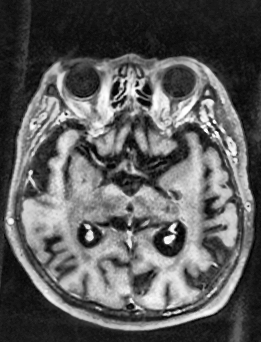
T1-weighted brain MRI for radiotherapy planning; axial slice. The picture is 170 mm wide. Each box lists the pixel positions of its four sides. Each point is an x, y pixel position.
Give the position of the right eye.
box left=62, top=61, right=104, bottom=101
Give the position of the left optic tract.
box left=132, top=167, right=156, bottom=182
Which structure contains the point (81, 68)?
The right lens.
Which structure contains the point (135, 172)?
The left optic tract.